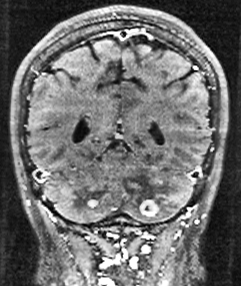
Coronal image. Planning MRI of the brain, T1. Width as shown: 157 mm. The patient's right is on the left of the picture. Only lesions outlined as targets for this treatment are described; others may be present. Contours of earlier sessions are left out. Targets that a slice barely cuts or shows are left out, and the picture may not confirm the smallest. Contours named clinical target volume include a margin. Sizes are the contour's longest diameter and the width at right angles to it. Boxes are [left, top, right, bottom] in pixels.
A metastasis in the right cerebellar hemisphere, 8 x 7 mm: box [88, 198, 100, 208]. There is a metastasis in the left cerebellar hemisphere, 13 x 12 mm, at box [140, 198, 160, 217].